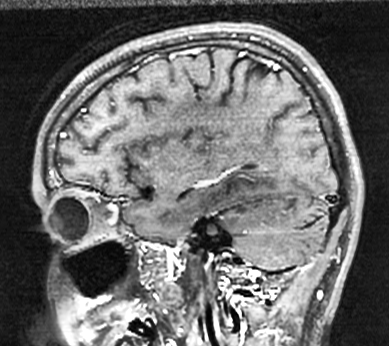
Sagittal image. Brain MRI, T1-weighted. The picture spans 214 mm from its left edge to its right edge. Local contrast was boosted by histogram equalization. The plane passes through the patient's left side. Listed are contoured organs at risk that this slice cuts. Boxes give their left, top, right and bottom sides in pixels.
Position of the left eye: box left=47, top=194, right=96, bottom=243. Position of the left lens: box left=53, top=212, right=62, bottom=227.